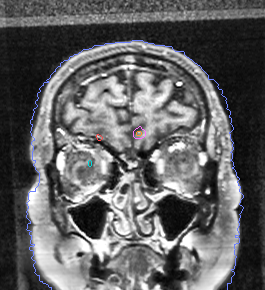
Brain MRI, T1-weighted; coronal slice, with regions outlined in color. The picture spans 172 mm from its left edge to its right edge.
{"orange": "the gross tumor volume (GTV) of a metastasis in the left frontal lobe", "magenta": "the planning target volume (PTV)", "red": "the planning target volume (PTV)", "blue": "the external contour of the head", "cyan": "the right optic nerve"}